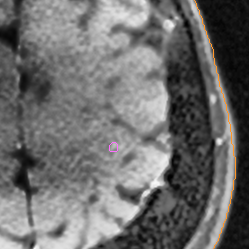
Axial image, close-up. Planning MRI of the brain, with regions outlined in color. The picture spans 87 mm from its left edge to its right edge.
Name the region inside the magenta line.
The prescription isodose surface of an earlier Gamma Knife session (18 Gy, 90% line).
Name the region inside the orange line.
The external contour of the head.